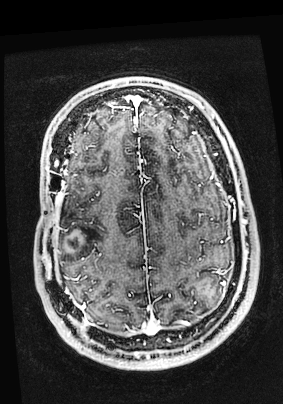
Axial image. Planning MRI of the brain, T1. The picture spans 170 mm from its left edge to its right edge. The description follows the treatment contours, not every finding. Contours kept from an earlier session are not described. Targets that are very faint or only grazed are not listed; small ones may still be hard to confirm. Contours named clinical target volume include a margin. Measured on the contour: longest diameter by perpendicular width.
A tumor in the right frontoparietal region measures 17 x 13 mm.